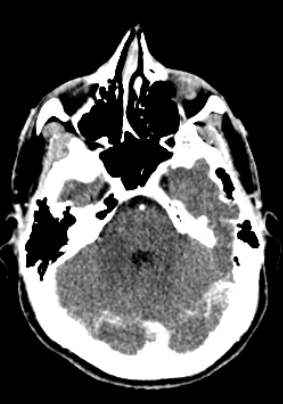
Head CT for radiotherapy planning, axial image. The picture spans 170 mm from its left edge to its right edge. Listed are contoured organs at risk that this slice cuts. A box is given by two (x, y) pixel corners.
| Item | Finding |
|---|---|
| Brainstem | box (113, 206)-(167, 254) |